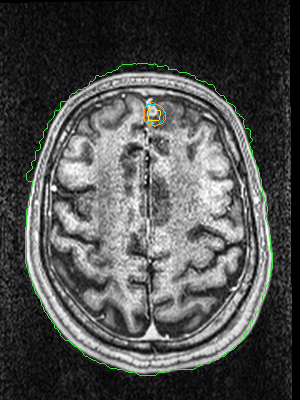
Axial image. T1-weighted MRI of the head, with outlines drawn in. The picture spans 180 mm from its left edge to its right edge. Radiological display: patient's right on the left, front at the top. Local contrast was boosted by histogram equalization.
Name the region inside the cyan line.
The planning target volume (PTV).
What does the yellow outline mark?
The gross tumor volume (GTV) of a metastasis in the left frontal lobe.
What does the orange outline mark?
The combined planning target volume of several targets.
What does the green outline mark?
The external contour of the head.